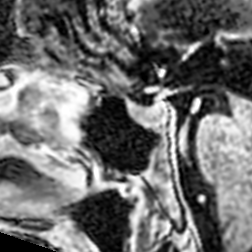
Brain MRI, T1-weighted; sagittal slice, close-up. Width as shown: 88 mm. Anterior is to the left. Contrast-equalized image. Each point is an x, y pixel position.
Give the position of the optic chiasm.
(150, 85)